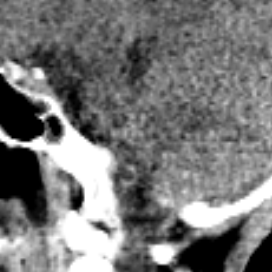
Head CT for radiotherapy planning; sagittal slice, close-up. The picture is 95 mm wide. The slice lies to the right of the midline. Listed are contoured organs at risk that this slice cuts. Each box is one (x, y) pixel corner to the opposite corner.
Findings: Brainstem: box (70, 27) to (167, 161).